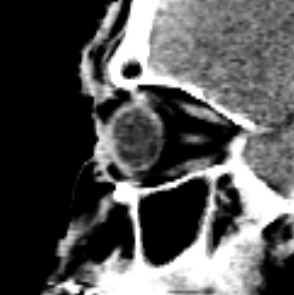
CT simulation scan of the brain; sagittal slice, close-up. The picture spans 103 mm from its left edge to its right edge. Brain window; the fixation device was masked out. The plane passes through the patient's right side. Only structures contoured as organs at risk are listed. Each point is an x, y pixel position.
Findings: Right eye: (134, 137). Right optic nerve: (191, 138).